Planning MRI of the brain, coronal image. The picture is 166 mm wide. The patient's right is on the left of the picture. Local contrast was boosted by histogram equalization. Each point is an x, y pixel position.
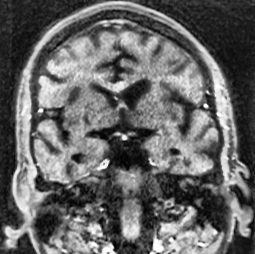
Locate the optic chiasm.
(120, 133)